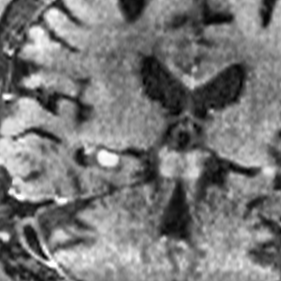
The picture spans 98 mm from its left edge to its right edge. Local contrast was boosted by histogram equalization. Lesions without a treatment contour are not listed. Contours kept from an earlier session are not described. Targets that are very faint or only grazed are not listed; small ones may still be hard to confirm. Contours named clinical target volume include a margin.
T1-weighted MRI of the head, coronal image, close-up. In the right hippocampus, a metastasis of 8 mm.